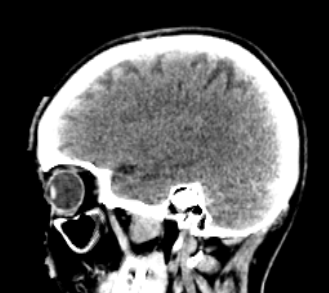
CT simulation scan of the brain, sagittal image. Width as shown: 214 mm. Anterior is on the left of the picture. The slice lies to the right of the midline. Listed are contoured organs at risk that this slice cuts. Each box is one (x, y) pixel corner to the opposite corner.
The right lens is at box (50, 186) to (58, 200). Right eye: box (45, 171) to (85, 211). The right cochlea is at box (176, 198) to (183, 204).